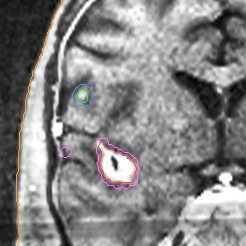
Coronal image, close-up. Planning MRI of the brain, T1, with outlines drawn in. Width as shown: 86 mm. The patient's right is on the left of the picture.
{"green": "the gross tumor volume (GTV) of a metastasis in the right frontotemporal region", "red": "the gross tumor volume (GTV) of a metastasis in the right temporal lobe", "magenta": "the planning target volume (PTV)", "blue": "the planning target volume (PTV)", "orange": "the external contour of the head"}